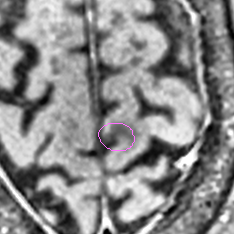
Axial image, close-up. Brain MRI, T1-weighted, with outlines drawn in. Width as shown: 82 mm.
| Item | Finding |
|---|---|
| Magenta | the prescription isodose surface of an earlier Gamma Knife session (18 Gy, 50% line) |